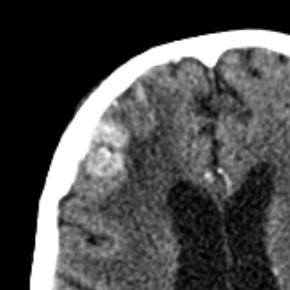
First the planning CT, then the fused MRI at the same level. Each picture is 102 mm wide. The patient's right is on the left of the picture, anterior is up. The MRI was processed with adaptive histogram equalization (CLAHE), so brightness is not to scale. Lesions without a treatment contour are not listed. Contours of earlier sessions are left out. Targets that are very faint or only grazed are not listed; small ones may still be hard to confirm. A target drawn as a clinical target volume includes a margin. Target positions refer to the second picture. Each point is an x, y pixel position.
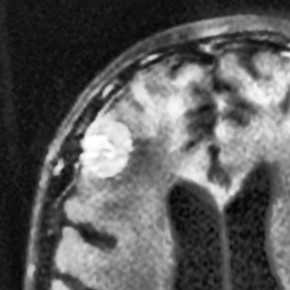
There is a metastasis in the right frontal lobe, 25 x 17 mm, at (105, 146).